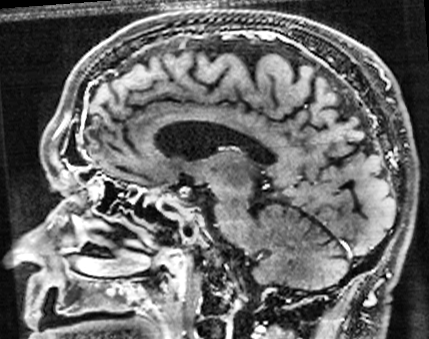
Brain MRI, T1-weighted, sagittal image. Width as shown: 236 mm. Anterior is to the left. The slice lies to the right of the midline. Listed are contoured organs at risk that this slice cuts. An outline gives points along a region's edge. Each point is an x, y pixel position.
Right optic nerve: outline 153,189 158,189 159,191 165,191 161,192 160,194 150,194 149,192.